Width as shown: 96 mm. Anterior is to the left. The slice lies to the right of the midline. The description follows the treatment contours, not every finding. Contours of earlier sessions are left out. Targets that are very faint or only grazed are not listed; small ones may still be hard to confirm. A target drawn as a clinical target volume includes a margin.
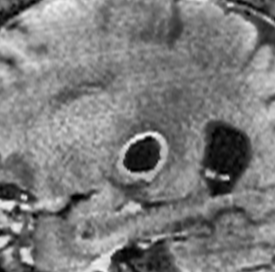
{"study": "Sagittal image, close-up. Head MRI for radiotherapy planning", "target": "metastasis in the right deep gray matter region, 20 x 15 mm"}